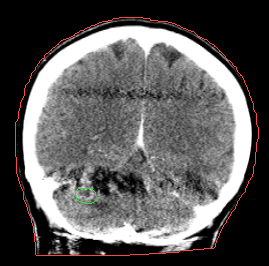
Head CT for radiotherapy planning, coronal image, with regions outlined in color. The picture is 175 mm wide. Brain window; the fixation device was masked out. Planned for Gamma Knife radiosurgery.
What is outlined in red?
The external contour of the head.
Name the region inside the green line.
The gross tumor volume (GTV) of a metastasis in the right cerebellar hemisphere.